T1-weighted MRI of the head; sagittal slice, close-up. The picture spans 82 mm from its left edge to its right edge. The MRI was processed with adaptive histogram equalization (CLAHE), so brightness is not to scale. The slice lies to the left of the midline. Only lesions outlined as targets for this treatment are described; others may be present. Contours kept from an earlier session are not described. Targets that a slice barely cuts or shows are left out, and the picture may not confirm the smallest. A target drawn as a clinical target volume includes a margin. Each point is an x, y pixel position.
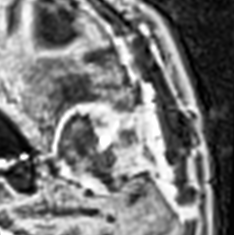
- There is a clinical target volume around a surgical cavity in the left parieto-occipital region, 48 x 43 mm, at (101, 140).